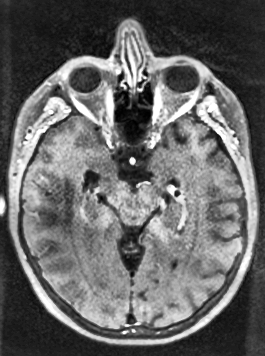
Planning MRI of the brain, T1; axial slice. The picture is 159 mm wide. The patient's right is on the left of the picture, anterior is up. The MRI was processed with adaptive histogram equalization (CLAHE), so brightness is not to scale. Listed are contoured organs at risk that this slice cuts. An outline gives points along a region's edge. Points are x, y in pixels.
Position of the brainstem: outline 122,178 130,183 136,193 138,192 141,182 153,182 162,194 162,205 154,209 141,224 126,224 121,210 114,207 109,200 114,184. The right eye is at outline 79,59 93,59 106,69 108,82 95,98 74,96 67,87 67,69. The left eye is at outline 175,57 192,57 202,67 204,82 193,96 174,96 166,89 163,71.